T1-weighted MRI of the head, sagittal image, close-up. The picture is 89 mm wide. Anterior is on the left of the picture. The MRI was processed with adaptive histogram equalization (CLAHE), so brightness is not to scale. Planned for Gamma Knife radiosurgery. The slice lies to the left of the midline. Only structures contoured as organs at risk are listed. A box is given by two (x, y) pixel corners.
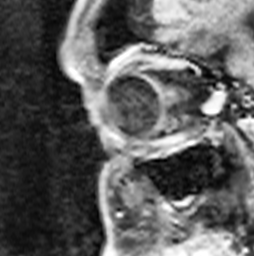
Left lens: box (103, 100)-(113, 120). Position of the left eye: box (80, 59)-(169, 147).